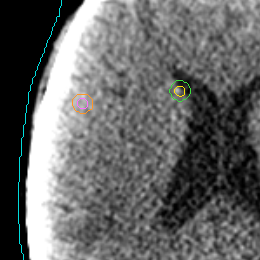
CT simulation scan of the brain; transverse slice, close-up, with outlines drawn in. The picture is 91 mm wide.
- Magenta: the gross tumor volume (GTV) of a metastasis in the right frontotemporal region.
- Green: the planning target volume (PTV).
- Yellow: the gross tumor volume (GTV) of a metastasis in the right frontal lobe.
- Orange: the planning target volume (PTV).
- Cyan: the external contour of the head.